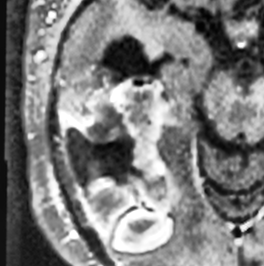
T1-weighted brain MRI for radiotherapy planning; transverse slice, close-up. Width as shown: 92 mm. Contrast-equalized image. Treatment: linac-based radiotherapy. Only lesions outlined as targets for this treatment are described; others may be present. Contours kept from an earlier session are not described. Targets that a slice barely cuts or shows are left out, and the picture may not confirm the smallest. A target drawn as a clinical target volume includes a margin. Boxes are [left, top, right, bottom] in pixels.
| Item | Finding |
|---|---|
| Target | surgical cavity in the right temporal region, 67 x 42 mm, box [59, 68, 180, 257] |